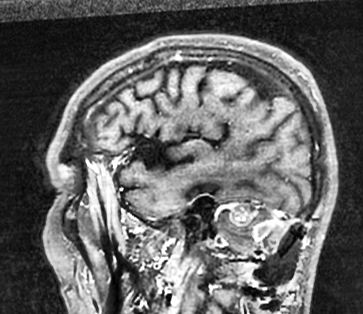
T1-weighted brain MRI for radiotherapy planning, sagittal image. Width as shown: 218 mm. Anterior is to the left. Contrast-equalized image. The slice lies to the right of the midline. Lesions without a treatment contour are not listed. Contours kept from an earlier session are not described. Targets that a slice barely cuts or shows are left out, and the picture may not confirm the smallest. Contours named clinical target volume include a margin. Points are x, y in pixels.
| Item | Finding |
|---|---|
| Target | clinical target volume in the right posterior fossa, 23 x 16 mm, (241, 214); (260, 232) |